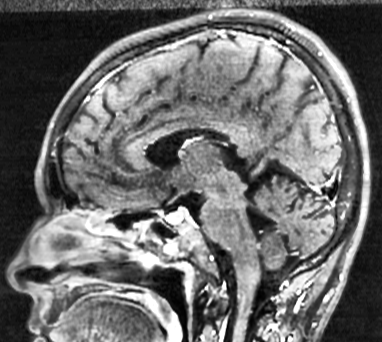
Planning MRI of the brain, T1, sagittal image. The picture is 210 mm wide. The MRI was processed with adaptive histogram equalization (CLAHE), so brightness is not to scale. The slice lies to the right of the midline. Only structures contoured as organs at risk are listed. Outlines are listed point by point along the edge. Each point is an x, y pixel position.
Findings: Optic chiasm: (168, 204). Brainstem: outline 226,175 236,175 251,188 245,196 249,202 247,216 258,246 258,281 240,286 235,258 205,236 200,222 205,204 192,189.